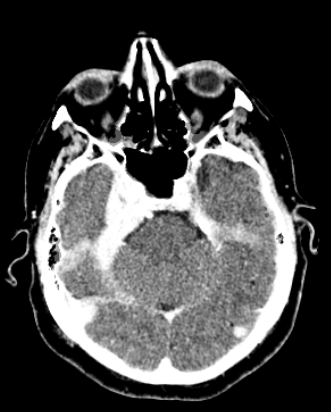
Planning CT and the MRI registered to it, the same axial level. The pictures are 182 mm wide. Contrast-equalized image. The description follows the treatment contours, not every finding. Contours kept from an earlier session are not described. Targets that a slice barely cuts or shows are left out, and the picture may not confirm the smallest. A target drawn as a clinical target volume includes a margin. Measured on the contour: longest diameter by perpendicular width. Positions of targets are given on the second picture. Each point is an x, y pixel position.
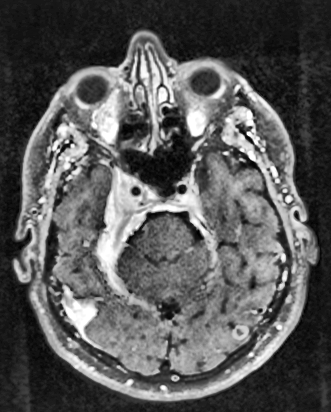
Findings: A metastasis on the left measures 10 x 9 mm; position: (239, 333).